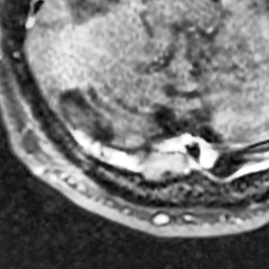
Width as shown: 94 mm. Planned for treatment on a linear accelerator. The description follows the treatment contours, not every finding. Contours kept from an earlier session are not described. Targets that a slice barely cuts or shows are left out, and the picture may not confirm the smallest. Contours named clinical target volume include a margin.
- T1-weighted MRI of the head; transverse slice, close-up.
- In the right cerebellar hemisphere, a surgical cavity of 32 x 20 mm.